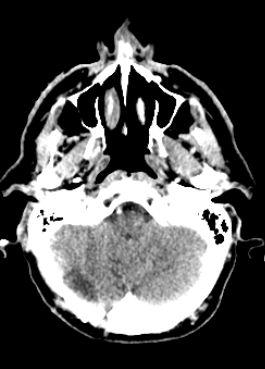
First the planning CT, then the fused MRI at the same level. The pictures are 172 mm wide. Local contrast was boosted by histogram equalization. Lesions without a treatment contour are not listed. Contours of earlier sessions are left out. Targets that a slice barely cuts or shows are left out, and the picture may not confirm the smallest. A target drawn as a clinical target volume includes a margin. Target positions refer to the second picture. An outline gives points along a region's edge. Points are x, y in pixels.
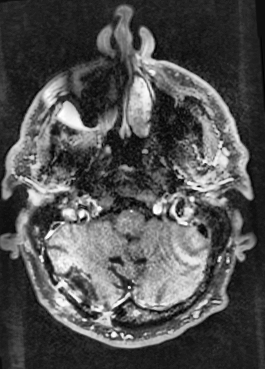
There is a surgical cavity in the right cerebellar hemisphere, 43 x 22 mm, at outline (72, 262) (79, 263) (98, 285) (110, 304) (106, 312) (85, 308) (58, 282) (54, 271).